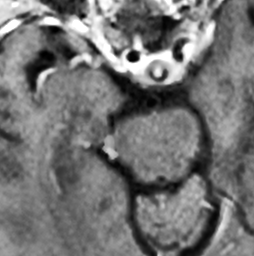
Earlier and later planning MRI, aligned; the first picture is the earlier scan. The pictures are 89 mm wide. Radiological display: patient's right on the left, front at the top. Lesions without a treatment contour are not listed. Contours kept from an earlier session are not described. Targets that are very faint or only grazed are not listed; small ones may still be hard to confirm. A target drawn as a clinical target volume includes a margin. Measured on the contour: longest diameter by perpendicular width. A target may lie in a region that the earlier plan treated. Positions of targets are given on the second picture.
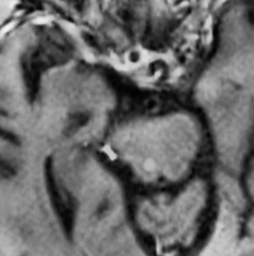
New target on the later scan: a metastasis in the brainstem, 5 mm. The earlier plan had no target at this site.